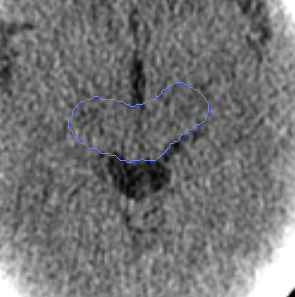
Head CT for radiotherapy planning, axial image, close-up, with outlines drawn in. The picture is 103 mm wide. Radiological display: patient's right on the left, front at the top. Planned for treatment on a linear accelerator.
{"blue": "the brainstem"}